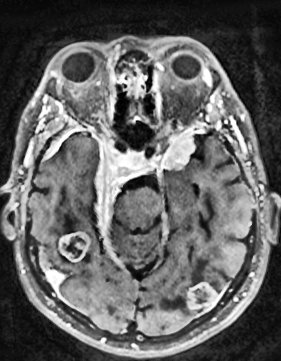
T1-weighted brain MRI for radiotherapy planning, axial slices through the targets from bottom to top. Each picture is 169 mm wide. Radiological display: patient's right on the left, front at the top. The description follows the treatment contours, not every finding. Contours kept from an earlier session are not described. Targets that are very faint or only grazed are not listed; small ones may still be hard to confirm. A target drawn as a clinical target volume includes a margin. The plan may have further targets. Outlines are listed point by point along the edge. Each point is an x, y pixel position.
There is a metastasis in the right temporal lobe, 20 x 18 mm. On the left, a metastasis of 20 x 18 mm.
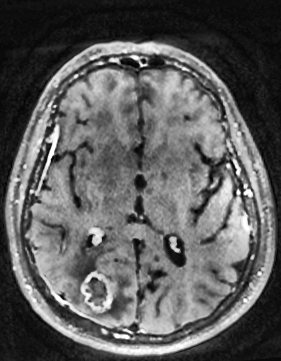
A metastasis in the right parieto-occipital region measures 25 x 17 mm.
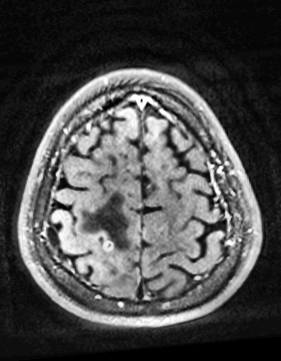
In the right frontoparietal region, a metastasis of 7 mm.
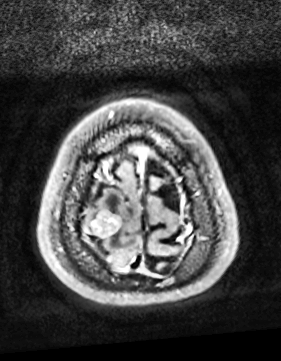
There is a metastasis in the right frontal lobe, 18 x 17 mm, at outline (102, 209) (114, 213) (122, 221) (120, 228) (108, 239) (95, 234) (90, 225).
- Five targets were outlined, 13.5 mL in all.
- The largest is the metastasis in the right parieto-occipital region, 5.7 mL.